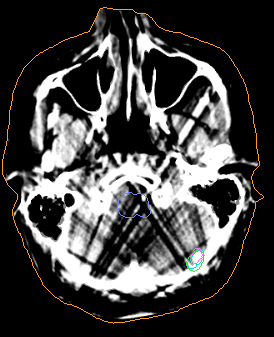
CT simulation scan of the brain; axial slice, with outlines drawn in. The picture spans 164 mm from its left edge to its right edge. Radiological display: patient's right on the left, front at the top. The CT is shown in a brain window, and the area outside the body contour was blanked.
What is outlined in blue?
The brainstem.
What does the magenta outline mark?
The gross tumor volume (GTV) of a metastasis in the left posterior fossa.
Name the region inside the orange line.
The external contour of the head.
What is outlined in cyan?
The contour of a metastasis in the left cerebellar hemisphere, treated in an earlier session.
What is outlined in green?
The prescription isodose surface of an earlier Gamma Knife session (20 Gy, 50% line).